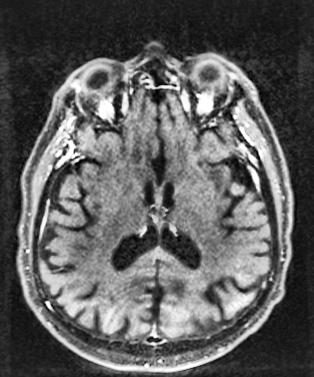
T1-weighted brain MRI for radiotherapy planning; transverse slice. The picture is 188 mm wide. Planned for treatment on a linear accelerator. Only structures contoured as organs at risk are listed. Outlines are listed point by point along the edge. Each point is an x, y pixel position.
Position of the left eye: outline 205,56 219,60 226,72 221,86 212,91 197,89 190,82 191,65. Right eye: outline 89,63 106,65 113,76 113,86 105,96 84,96 77,87 78,71.